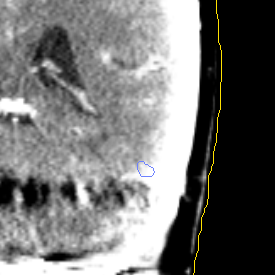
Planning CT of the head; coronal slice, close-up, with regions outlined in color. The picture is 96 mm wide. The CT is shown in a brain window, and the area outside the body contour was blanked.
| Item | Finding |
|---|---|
| Blue | the gross tumor volume (GTV) of a metastasis in the left temporal lobe |
| Yellow | the external contour of the head |